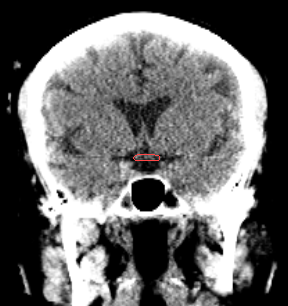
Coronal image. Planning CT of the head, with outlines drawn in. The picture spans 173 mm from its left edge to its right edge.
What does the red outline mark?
The optic chiasm.